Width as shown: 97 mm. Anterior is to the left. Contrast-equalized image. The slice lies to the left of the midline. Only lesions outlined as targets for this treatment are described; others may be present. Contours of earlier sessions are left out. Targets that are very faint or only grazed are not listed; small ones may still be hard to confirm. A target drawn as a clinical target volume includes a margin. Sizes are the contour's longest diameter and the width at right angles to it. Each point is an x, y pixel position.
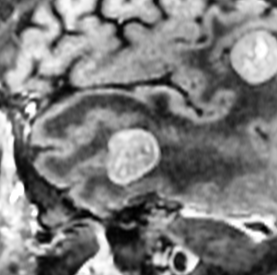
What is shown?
T1-weighted MRI of the head, sagittal image, close-up.
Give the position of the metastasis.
There is a metastasis in the left temporal lobe, 22 x 18 mm, at (133, 154).